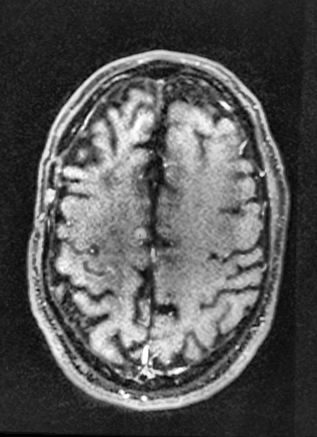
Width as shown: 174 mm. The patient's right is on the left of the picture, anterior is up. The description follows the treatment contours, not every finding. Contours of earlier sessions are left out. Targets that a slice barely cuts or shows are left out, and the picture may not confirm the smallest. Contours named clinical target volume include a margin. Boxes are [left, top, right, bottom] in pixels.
Findings: Transverse image. Brain MRI, T1-weighted. There is a metastasis on the right, 8 mm, at box [132, 227, 147, 241]; box [138, 242, 142, 246].
Impression: Metastasis on the right.